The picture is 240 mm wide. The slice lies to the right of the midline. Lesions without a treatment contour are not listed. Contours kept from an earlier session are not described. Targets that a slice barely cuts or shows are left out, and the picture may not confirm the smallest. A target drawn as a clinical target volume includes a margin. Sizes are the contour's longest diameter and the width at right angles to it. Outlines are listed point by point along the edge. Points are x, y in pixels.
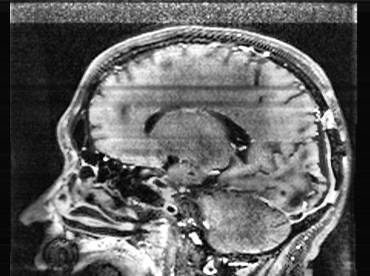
Sagittal image. Brain MRI, T1-weighted. There is a resection cavity on the right, 40 x 12 mm, at outline (308, 192) (320, 192) (322, 194) (321, 204) (312, 211) (287, 212) (295, 210) (271, 209) (267, 206) (263, 206) (265, 204) (260, 199) (273, 195) (298, 195) (299, 197).